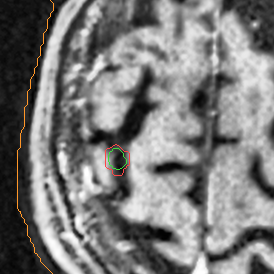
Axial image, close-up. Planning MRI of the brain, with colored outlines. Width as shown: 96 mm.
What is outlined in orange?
The external contour of the head.
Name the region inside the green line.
The gross tumor volume (GTV) of a metastasis in the right frontal lobe.
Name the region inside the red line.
The planning target volume (PTV).